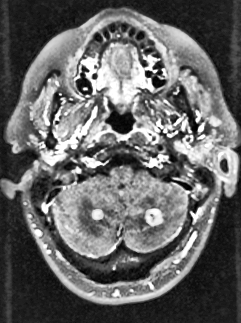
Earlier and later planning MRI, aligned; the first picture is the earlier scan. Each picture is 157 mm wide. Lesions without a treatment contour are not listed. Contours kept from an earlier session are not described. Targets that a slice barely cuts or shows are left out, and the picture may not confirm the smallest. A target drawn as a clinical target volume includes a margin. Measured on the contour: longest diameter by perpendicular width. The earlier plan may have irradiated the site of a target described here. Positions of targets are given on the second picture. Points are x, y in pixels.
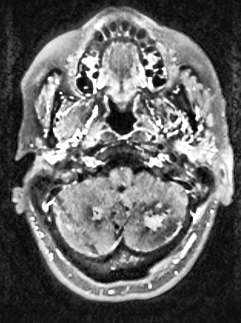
The site in the right cerebellar hemisphere was outlined in both sessions: 0.22 mL earlier, 0.21 mL on the later scan, where it measures 9 x 7 mm, position (97, 210). The site in the left cerebellar hemisphere was outlined in both sessions: 1.0 mL earlier, 1.4 mL on the later scan, where it measures 14 x 10 mm, position (155, 220).